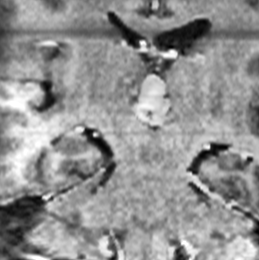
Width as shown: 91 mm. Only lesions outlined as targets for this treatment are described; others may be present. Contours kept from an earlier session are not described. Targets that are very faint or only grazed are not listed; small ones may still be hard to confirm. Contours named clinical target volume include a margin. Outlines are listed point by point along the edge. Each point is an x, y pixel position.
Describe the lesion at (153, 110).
A tumor in or next to the ventricles measures 13 mm.
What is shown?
Planning MRI of the brain; coronal slice, close-up.